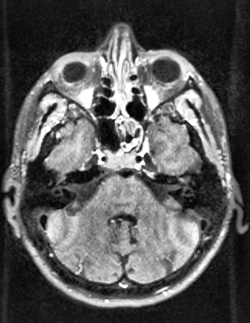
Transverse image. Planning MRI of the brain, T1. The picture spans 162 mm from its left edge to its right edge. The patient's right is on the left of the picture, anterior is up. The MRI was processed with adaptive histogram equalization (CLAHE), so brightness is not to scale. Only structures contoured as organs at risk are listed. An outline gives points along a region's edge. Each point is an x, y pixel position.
- The left eye is at outline 159,49 175,50 184,62 182,77 172,85 160,85 148,77 148,57.
- Brainstem: outline 116,173 138,177 147,186 146,202 135,215 120,212 107,217 98,201 98,180.
- Right eye: outline 68,52 81,52 89,58 89,77 84,82 69,83 60,77 59,61.